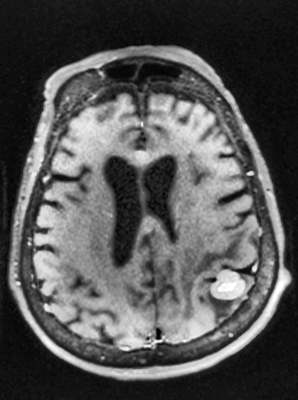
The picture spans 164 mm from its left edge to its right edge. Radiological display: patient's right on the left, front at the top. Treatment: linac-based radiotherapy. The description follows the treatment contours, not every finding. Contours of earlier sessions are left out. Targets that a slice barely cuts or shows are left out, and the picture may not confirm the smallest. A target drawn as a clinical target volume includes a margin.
Brain MRI, T1-weighted; axial slice. In the left parietal lobe, a metastasis of 20 x 17 mm.